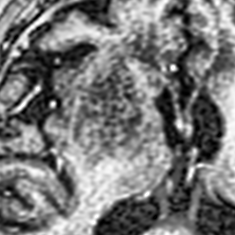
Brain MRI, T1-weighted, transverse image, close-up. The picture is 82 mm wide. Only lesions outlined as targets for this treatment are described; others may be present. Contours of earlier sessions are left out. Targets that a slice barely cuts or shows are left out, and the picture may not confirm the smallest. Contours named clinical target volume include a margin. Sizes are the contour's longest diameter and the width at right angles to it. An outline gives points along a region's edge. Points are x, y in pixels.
A clinical target volume on the right, 60 x 37 mm: outline (125, 5) (150, 24) (163, 57) (153, 95) (163, 138) (142, 156) (116, 156) (87, 174) (72, 144) (66, 93) (92, 64) (96, 33).